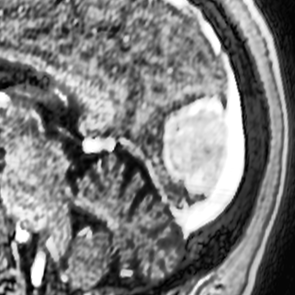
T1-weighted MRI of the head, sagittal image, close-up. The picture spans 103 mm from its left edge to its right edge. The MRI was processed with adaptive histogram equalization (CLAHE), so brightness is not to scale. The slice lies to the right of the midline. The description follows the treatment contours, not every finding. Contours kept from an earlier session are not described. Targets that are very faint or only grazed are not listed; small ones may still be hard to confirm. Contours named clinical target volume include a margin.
{"target": "metastasis in the right parieto-occipital region, 37 x 27 mm"}